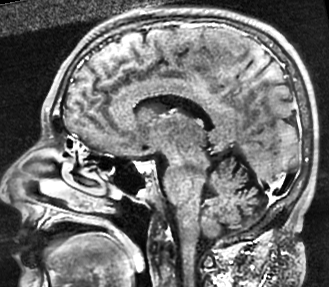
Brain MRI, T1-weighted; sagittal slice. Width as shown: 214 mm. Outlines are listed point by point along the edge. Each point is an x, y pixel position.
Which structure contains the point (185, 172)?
The brainstem.
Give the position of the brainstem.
outline (165, 146) (196, 149) (208, 161) (207, 176) (199, 190) (196, 237) (192, 240) (179, 235) (179, 215) (168, 200) (168, 161) (159, 151)
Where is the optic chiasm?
outline (143, 149) (147, 149) (148, 152) (144, 152) (140, 155) (134, 154) (134, 152) (140, 151)